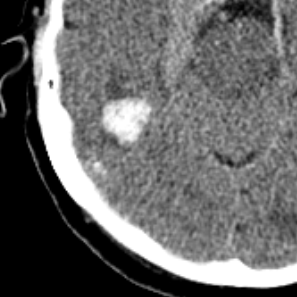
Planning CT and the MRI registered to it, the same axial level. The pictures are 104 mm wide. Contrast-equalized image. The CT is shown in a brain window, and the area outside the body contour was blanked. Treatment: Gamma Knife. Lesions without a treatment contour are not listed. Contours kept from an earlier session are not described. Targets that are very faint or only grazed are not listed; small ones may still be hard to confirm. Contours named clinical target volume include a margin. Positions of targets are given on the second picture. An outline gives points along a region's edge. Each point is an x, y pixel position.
The brainstem is at outline (242, 18) (267, 24) (276, 58) (254, 94) (238, 91) (221, 99) (198, 69) (197, 43) (210, 24).
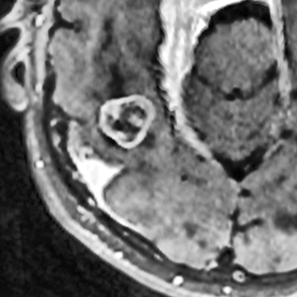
Findings: There is a metastasis in the right temporal lobe, 20 x 18 mm, at outline (128, 96) (146, 98) (156, 113) (143, 140) (123, 149) (101, 129) (99, 112) (105, 103).